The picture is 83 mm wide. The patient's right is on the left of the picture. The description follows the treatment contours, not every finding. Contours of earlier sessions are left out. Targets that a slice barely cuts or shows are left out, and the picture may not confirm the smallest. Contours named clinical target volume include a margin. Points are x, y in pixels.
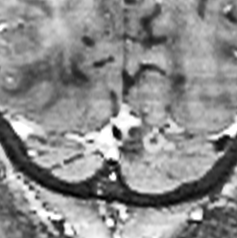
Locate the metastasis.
There is a metastasis along the left side of the tentorium, 10 x 9 mm, at (154, 139).
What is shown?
Brain MRI, T1-weighted; coronal slice, close-up.